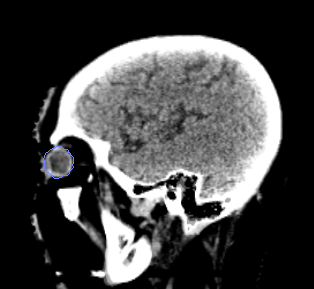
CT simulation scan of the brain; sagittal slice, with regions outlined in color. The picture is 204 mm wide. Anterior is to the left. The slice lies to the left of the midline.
{"blue": "the left eye"}